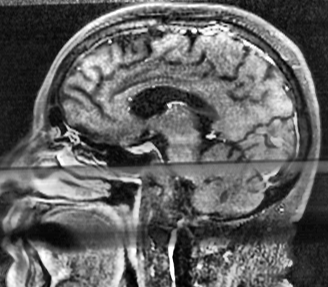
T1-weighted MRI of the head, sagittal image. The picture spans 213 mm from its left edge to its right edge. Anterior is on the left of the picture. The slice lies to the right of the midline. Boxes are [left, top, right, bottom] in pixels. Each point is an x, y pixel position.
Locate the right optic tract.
box [150, 131, 156, 137]
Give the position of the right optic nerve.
box [122, 140, 130, 146]
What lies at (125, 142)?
The right optic nerve.